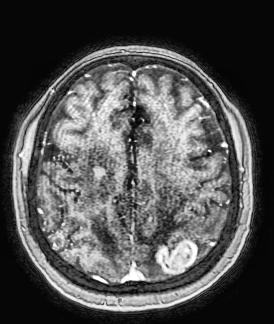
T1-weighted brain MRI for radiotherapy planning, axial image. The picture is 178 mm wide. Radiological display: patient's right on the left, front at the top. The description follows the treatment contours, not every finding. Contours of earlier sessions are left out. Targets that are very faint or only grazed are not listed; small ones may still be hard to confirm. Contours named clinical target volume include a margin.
- A metastasis in the left parietal lobe measures 27 x 20 mm.